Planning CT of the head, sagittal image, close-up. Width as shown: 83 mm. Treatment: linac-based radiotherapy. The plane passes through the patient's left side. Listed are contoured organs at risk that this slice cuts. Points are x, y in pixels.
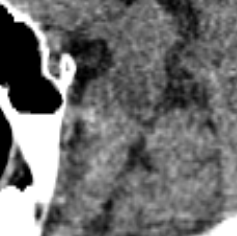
Findings: The brainstem is at (126, 93).